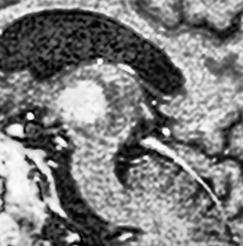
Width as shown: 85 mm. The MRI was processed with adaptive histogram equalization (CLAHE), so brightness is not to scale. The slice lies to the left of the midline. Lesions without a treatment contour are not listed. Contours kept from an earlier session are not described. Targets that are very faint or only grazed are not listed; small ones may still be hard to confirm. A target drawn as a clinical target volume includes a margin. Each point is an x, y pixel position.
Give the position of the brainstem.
(94, 148)
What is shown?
Sagittal image, close-up. T1-weighted MRI of the head.
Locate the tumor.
A tumor on the left, 19 x 16 mm: (83, 101).